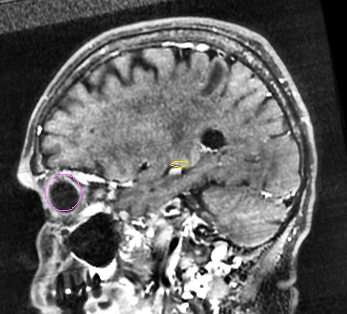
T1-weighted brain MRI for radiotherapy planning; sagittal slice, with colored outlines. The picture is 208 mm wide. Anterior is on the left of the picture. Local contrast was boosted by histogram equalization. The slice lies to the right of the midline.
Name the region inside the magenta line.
The right eye.
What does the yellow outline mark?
The brainstem.